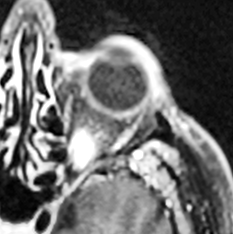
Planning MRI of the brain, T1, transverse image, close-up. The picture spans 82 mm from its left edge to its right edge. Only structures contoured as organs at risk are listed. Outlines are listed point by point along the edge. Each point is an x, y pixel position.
{"left eye": "outline 107,46 131,47 151,67 149,99 128,117 103,115 82,92 86,61"}